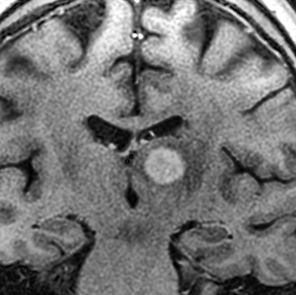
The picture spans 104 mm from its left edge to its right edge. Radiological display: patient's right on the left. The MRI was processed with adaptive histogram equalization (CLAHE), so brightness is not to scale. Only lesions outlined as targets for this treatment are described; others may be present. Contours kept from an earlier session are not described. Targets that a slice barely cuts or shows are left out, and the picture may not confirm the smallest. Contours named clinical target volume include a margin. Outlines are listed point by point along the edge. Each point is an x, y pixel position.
Planning MRI of the brain; coronal slice, close-up. A metastasis in the left thalamus, 15 mm: outline 157,150 178,150 183,153 185,174 180,182 174,185 156,185 149,179 147,165 151,153.